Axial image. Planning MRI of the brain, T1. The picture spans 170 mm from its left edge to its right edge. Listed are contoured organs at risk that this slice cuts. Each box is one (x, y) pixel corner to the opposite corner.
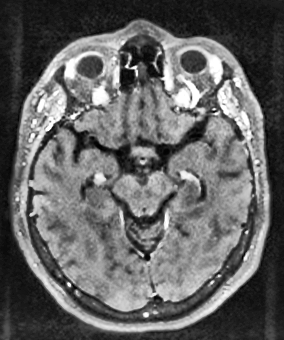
Findings: Right eye: box (73, 49) to (113, 87). Position of the optic chiasm: box (128, 146) to (162, 162). The brainstem is at box (115, 169) to (173, 217). Left eye: box (177, 42) to (213, 78).